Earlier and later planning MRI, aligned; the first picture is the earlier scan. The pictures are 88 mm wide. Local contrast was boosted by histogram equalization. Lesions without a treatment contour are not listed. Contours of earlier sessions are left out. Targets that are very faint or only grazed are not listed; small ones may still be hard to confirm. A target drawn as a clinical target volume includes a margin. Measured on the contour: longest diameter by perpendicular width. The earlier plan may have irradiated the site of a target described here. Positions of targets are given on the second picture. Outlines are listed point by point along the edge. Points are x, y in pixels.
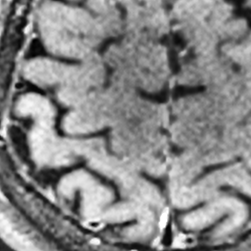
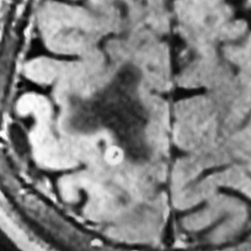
Findings: On the later scan a metastasis in the right frontoparietal region was outlined as a new target, 6 mm, position outline 109,147 119,147 124,160 111,165 106,160; the earlier plan had no target here.